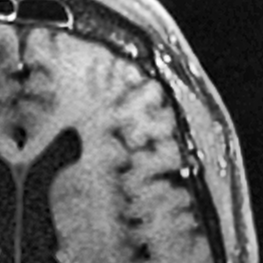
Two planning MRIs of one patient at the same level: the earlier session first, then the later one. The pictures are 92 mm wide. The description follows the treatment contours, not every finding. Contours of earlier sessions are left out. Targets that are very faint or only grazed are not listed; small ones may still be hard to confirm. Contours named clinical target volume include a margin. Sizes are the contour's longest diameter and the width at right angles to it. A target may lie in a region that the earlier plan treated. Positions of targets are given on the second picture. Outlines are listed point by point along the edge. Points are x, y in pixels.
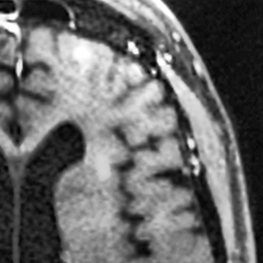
On the later scan a metastasis in the left internal capsule was outlined as a new target, 9 x 5 mm, position outline 100,153 109,159 110,175 107,178 100,178 96,171 96,157; the earlier plan had no target here.